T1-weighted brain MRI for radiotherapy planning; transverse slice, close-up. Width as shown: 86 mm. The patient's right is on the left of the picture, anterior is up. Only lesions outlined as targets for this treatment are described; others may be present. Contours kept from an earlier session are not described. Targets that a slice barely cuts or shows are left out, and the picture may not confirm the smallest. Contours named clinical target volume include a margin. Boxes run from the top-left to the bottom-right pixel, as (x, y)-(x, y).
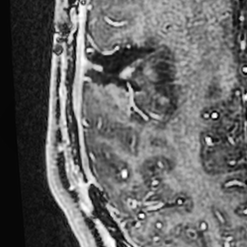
A tumor in the right frontoparietal region, 22 x 17 mm: box (101, 60)-(156, 113).